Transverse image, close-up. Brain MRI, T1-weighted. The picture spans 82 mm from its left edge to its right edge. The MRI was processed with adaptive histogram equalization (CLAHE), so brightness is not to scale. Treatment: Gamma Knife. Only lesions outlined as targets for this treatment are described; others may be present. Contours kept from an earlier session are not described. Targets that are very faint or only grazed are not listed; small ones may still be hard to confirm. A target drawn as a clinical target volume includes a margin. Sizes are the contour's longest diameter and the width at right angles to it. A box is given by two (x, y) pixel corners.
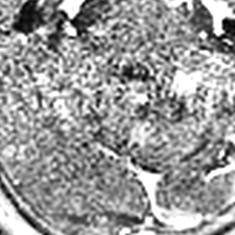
{"target 1": "metastasis, 11 x 9 mm, box (125, 122)-(151, 148)", "target 2": "metastasis, 6 mm, box (133, 96)-(148, 105)"}